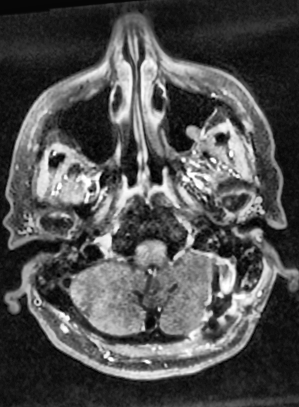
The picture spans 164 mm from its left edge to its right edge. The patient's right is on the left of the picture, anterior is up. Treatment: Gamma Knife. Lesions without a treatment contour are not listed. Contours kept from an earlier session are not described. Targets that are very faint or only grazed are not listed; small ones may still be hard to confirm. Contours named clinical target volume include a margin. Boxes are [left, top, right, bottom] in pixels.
- Planning MRI of the brain; transverse slice.
- There is a surgical cavity in the left cerebellar hemisphere, 46 x 21 mm, at box [198, 253, 236, 334].